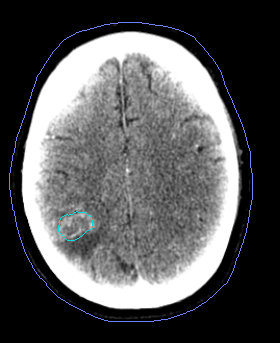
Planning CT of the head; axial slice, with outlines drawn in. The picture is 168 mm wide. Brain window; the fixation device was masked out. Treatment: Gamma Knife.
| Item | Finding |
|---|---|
| Cyan | the gross tumor volume (GTV) of a metastasis in the right posterior parietal lobe |
| Blue | the external contour of the head |